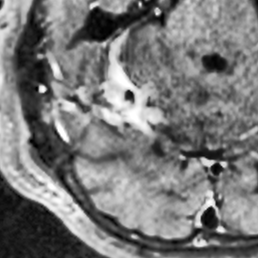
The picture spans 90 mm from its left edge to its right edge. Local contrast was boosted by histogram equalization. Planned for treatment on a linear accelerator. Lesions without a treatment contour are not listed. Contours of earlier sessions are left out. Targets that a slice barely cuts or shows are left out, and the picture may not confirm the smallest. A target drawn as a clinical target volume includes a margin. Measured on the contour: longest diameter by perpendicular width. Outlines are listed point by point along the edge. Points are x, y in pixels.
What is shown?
Axial image, close-up. Brain MRI, T1-weighted.
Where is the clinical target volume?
There is a clinical target volume in the right posterior fossa, 32 x 22 mm, at outline 110,52 134,81 147,81 158,92 168,121 154,132 122,129 99,120 99,86.